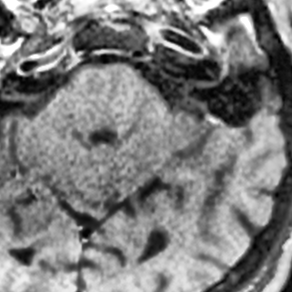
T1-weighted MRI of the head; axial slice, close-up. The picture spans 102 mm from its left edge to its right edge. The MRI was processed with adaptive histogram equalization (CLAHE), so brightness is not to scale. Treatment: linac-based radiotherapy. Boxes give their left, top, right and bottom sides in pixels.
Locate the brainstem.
box left=57, top=62, right=157, bottom=128